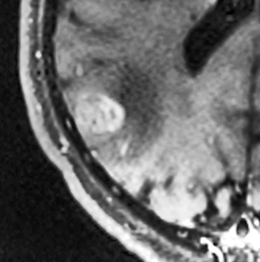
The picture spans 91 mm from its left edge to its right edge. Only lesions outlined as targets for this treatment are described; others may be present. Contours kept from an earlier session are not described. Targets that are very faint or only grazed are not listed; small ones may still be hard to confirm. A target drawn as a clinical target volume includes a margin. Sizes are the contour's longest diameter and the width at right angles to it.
{"study": "Transverse image, close-up. Planning MRI of the brain, T1", "target": "metastasis in the right parietal lobe, 19 x 15 mm"}